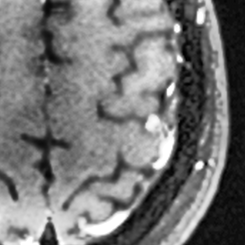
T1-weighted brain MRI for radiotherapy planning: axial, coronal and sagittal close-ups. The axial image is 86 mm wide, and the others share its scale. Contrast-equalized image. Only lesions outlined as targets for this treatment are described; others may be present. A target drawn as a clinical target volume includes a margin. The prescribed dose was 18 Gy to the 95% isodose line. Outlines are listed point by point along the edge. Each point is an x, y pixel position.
Axial: 5 mm across and 6 mm from front to back, outline (150, 115) (156, 115) (161, 120) (154, 132) (144, 128).
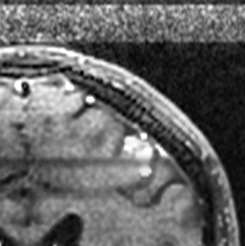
Coronal: 5 mm wide and 5 mm high, outline (126, 136) (135, 136) (138, 139) (137, 147) (131, 151) (124, 150).
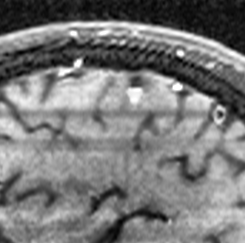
Sagittal: 6 mm from front to back and 5 mm high, outline (130, 87) (144, 89) (138, 102) (131, 101) (127, 92).
The metastasis in the left frontal lobe measures 5 mm from side to side, 6 mm from front to back and 5 mm in height, with a volume of 0.07 mL.